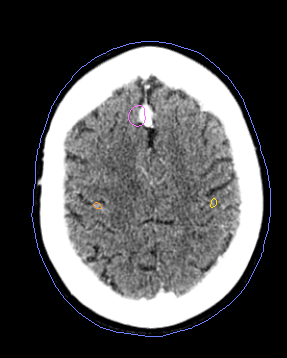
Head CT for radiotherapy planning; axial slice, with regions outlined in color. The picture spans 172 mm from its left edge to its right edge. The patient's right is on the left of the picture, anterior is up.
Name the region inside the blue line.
The external contour of the head.
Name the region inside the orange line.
The gross tumor volume (GTV) of a metastasis in the right precentral gyrus.
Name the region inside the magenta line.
The prescription isodose surface of an earlier Gamma Knife session (20 Gy, 50% line).
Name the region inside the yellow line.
The gross tumor volume (GTV) of a metastasis in the left precentral gyrus.